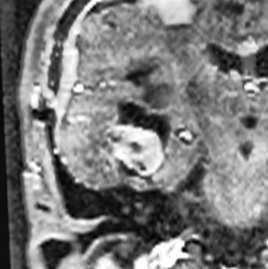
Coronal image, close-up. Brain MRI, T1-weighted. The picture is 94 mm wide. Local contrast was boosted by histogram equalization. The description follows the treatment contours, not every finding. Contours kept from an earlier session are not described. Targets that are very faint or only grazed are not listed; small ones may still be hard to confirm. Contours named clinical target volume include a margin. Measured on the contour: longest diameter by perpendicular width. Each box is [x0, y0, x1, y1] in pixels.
Findings: In the right temporal region, a resection cavity of 42 x 24 mm. The right cochlea is at box [133, 204, 158, 219].
Impression: Surgical cavity in the right temporal region.